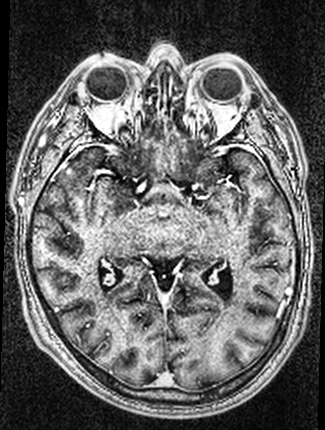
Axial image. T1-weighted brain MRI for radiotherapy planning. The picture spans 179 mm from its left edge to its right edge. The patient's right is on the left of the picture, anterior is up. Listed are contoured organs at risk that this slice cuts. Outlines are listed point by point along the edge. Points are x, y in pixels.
Findings: Position of the right optic tract: outline (155, 188) (163, 188) (164, 193) (158, 198) (156, 195) (155, 195) (150, 201) (146, 201) (144, 204) (140, 204) (133, 207) (133, 203) (138, 200) (139, 197) (144, 197) (145, 194). Position of the left eye: outline (219, 74) (231, 74) (242, 83) (242, 97) (230, 108) (215, 105) (208, 95) (211, 81). Position of the left optic tract: outline (170, 188) (176, 188) (189, 197) (191, 200) (199, 204) (201, 209) (196, 210) (192, 207) (189, 207) (186, 204) (183, 204) (178, 198) (171, 198) (168, 194). Position of the right eye: outline (108, 66) (122, 68) (134, 84) (130, 96) (120, 105) (104, 105) (92, 92) (92, 79).